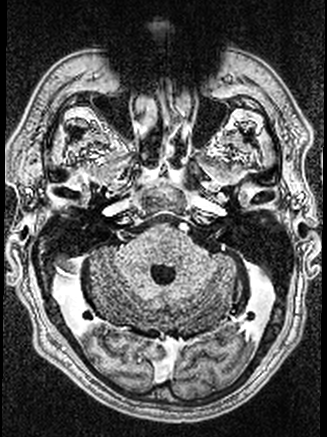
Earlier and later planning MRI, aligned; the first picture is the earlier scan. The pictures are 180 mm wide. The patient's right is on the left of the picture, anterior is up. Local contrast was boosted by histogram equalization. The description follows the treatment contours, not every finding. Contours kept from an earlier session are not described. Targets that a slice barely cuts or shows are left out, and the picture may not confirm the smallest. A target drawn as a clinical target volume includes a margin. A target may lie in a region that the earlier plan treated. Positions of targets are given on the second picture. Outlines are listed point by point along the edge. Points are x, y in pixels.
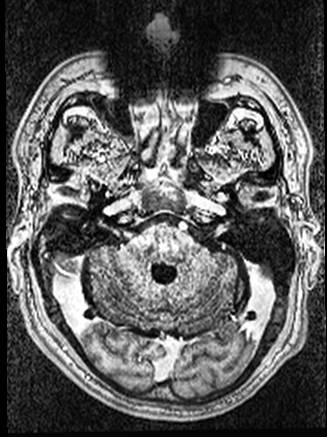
- On the later scan a lesion in the right internal auditory canal was outlined as a new target, 22 x 9 mm, position outline (99, 220) (106, 221) (113, 226) (119, 226) (122, 229) (129, 229) (134, 238) (129, 243) (120, 243) (115, 238) (106, 236) (98, 229); the earlier plan had no target here.
- On the later scan a lesion in the left internal auditory canal was outlined as a new target, 13 x 7 mm, position outline (222, 226) (227, 226) (230, 228) (231, 234) (220, 240) (210, 241) (209, 235) (215, 229) (219, 229); the earlier plan had no target here.